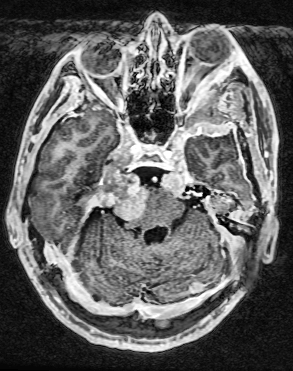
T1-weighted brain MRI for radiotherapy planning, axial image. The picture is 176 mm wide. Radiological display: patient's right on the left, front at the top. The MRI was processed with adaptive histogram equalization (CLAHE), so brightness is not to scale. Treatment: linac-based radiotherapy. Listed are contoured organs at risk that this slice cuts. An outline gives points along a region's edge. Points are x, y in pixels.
{"right eye": "outline 95,39 113,40 122,48 124,66 115,79 94,80 82,71 82,49", "brainstem": "outline 148,187 163,187 175,191 185,205 185,211 181,219 176,219 156,230 137,234 128,224 142,216 147,206", "left lens": "outline 209,32 223,33 224,38 217,40 210,39 206,36", "left eye": "outline 210,25 223,27 235,38 236,53 229,67 207,69 190,57 190,39"}